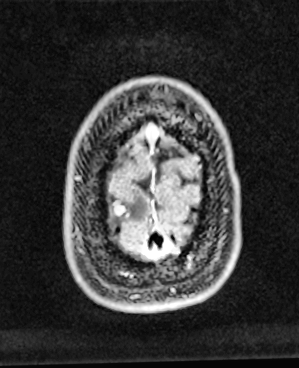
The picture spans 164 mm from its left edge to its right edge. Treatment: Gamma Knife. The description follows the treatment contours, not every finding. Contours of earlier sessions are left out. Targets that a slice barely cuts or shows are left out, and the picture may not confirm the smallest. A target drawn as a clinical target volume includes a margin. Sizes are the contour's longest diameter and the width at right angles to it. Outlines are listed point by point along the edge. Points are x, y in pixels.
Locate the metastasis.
A metastasis in the right frontal lobe, 9 x 6 mm: outline 116,202 125,207 123,217 116,215 114,212.
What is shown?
Planning MRI of the brain, T1, axial image.